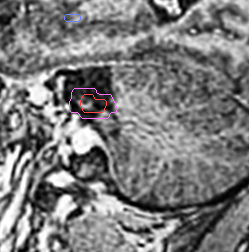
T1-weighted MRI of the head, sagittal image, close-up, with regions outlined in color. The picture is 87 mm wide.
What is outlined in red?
The gross tumor volume (GTV) of a lesion in the left internal auditory canal.
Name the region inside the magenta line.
The combined planning target volume of several targets.
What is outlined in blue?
The planning risk volume of the optic apparatus, which adds a margin to it.